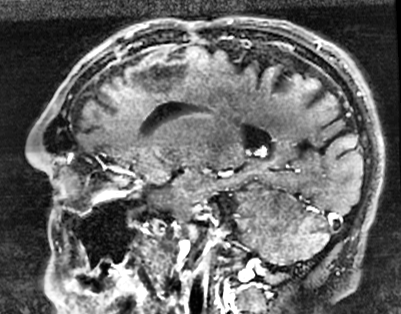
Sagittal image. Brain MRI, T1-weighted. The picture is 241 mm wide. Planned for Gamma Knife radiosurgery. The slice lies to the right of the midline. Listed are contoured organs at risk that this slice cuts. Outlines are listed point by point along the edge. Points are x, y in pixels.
Findings: Right eye: outline 66,162 82,166 91,174 92,192 80,206 61,206 50,195 50,175.